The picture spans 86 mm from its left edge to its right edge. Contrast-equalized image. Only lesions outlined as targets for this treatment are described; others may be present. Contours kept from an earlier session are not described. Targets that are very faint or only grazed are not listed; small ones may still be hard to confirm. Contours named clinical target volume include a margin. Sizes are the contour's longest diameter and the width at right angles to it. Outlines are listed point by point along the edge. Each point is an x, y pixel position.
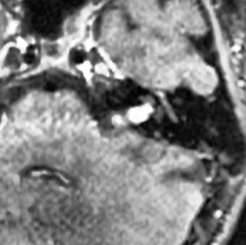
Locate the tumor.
A tumor in the region of the left internal auditory canal and cerebellopontine angle, 15 x 7 mm: outline 145,102 152,106 152,112 142,122 120,127 113,123 112,115 114,113 122,115 128,107 142,105.
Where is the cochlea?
outline 146,93 150,93 154,97 154,103 152,105 149,103 150,101 147,98 145,100 140,99 142,95
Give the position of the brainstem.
outline 33,89 76,93 88,110 95,140 79,173 49,161 11,163 8,115
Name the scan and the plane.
T1-weighted brain MRI for radiotherapy planning; transverse slice, close-up.